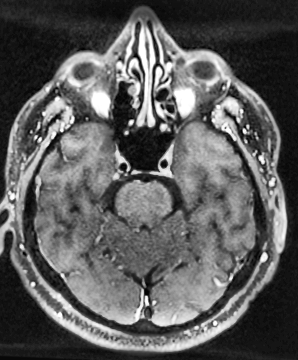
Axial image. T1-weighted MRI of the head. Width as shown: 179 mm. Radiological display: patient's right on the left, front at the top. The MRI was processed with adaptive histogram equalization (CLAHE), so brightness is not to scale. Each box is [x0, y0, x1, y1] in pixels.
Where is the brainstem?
box [116, 181, 173, 226]